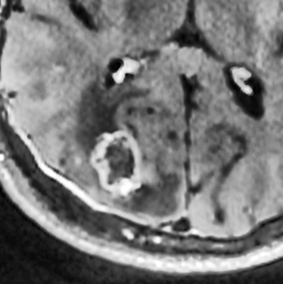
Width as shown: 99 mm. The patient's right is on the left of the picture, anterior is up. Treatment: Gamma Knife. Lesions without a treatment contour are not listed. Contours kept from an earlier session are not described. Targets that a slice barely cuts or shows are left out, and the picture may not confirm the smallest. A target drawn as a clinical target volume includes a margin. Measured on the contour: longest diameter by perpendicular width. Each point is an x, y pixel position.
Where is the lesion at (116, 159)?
In the right parieto-occipital region, a metastasis of 24 x 17 mm.
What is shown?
Brain MRI, T1-weighted; transverse slice, close-up.